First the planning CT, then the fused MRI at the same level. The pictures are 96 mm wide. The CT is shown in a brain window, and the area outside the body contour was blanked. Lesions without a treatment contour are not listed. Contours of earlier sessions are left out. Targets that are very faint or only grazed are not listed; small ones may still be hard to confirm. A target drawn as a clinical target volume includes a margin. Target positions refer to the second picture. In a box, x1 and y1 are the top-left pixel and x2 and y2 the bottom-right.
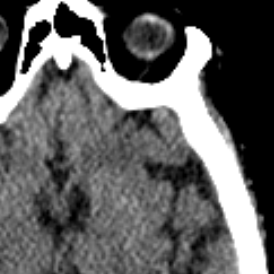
Left eye: box x1=121 y1=4 x2=178 y2=56.
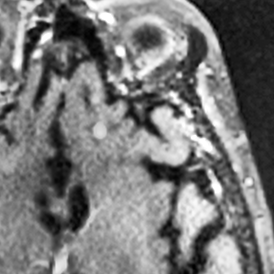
- There is a metastasis in the left frontal lobe, 5 mm, at box x1=94 y1=124 x2=106 y2=137.